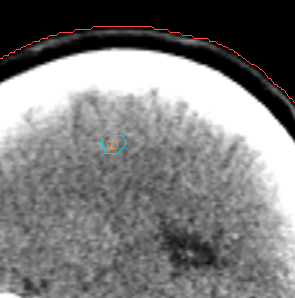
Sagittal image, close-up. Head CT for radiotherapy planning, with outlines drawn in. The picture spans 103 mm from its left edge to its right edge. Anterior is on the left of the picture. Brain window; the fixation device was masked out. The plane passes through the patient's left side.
- Orange: the gross tumor volume (GTV) of a metastasis in the left frontal lobe.
- Cyan: the planning target volume (PTV).
- Red: the external contour of the head.